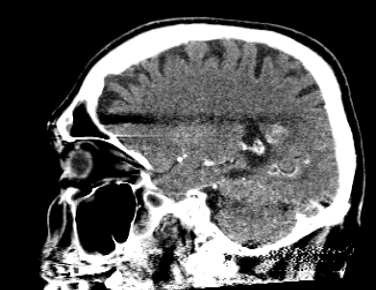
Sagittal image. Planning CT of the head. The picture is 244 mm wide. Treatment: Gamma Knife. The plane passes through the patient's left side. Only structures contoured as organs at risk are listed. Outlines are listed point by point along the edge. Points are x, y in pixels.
{"left optic nerve": "outline (113, 167) (122, 169) (122, 171) (121, 172) (116, 172)"}